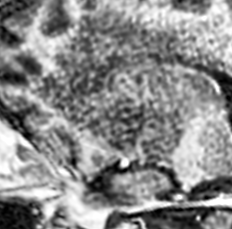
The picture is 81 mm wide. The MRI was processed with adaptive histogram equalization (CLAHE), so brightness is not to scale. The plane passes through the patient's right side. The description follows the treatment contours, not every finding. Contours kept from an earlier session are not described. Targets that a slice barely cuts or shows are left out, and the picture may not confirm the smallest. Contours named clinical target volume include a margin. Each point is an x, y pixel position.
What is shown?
Sagittal image, close-up. T1-weighted MRI of the head.
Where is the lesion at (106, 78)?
On the right, a clinical target volume of 69 x 51 mm.
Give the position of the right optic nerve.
(37, 171)